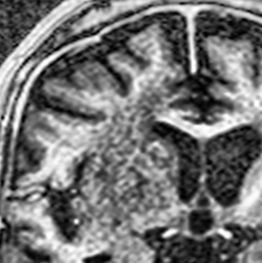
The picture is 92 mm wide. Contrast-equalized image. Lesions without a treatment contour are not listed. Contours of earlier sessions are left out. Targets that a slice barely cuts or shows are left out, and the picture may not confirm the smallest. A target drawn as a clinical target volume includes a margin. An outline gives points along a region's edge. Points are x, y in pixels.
Planning MRI of the brain, T1; coronal slice, close-up. There is a clinical target volume on the right, 50 x 43 mm, at outline 135,77 149,78 172,107 164,124 145,124 143,131 170,143 178,215 104,215 80,191 95,171 70,141 88,123 100,123 107,101 127,94.